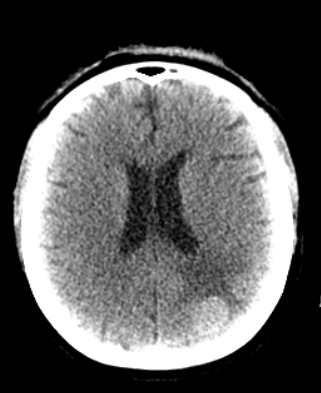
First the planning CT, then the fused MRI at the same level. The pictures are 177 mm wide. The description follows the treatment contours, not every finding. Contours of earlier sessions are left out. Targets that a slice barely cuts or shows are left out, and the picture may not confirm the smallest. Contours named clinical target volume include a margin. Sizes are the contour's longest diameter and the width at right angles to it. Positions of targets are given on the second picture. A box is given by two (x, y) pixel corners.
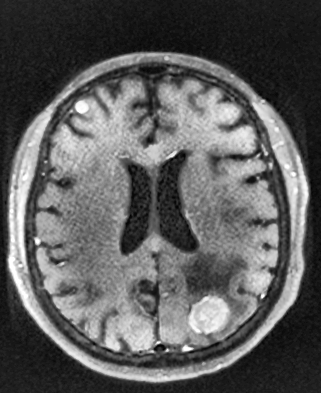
There is a metastasis in the right frontal lobe, 7 mm, at box (78, 101)-(89, 113). A metastasis in the left precuneus measures 25 x 21 mm; position: box (188, 297)-(231, 335).